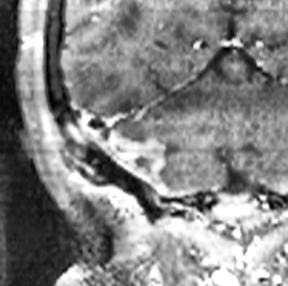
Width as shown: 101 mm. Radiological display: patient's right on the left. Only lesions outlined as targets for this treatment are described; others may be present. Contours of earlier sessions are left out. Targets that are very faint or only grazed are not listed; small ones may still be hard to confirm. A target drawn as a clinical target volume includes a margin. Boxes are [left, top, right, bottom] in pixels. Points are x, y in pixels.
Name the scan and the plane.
Head MRI for radiotherapy planning, coronal image, close-up.
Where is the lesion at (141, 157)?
A clinical target volume around a surgical cavity in the right cerebellar hemisphere measures 35 x 21 mm.